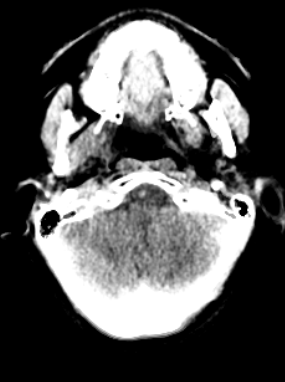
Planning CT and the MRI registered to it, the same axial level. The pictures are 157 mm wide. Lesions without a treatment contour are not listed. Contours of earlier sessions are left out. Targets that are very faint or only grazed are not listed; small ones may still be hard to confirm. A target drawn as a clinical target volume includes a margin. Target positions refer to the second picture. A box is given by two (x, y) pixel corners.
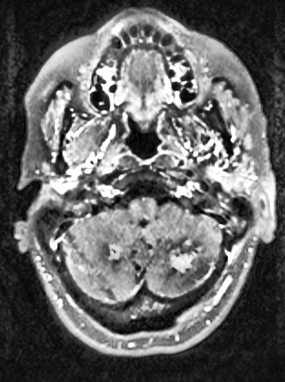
Findings: A metastasis in the right cerebellar hemisphere measures 10 x 7 mm; position: box (110, 243)-(121, 260). A metastasis in the left cerebellar hemisphere, 14 x 11 mm: box (174, 246)-(194, 271).